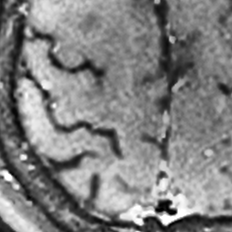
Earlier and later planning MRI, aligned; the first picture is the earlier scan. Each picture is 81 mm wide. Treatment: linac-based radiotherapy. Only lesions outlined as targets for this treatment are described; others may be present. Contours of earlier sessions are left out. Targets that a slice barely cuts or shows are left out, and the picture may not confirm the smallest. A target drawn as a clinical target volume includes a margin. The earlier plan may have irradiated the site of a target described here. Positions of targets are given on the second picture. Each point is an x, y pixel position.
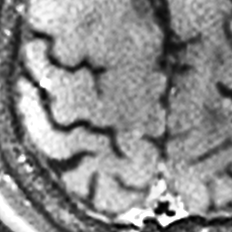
{"target 1": "new metastasis in the right frontal lobe, 4 mm, position (136, 134), not a target earlier"}